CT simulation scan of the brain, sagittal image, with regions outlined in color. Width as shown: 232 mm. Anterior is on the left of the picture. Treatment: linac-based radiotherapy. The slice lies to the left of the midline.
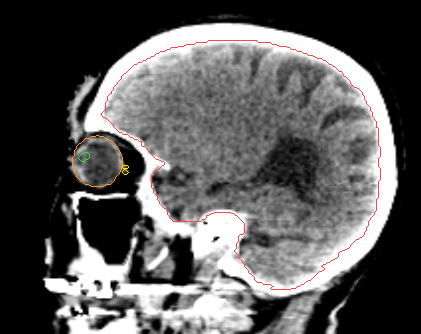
- Red: the brain.
- Yellow: the left optic nerve.
- Orange: the left eye.
- Green: the left lens.